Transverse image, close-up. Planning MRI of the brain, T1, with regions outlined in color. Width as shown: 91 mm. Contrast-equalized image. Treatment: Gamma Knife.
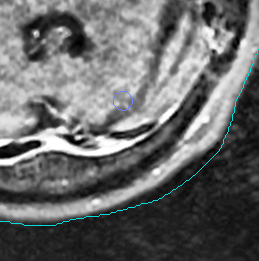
- Blue: the prescription isodose surface of an earlier Gamma Knife session (20 Gy, 50% line).
- Cyan: the external contour of the head.